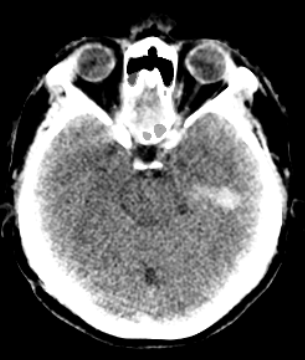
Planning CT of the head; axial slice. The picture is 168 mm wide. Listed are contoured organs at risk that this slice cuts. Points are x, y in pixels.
- Right optic nerve: (129, 130).
- Left optic nerve: (195, 90).
- Position of the right eye: (95, 61).
- Left eye: (207, 64).
- The brainstem is at (149, 197).